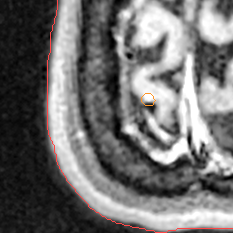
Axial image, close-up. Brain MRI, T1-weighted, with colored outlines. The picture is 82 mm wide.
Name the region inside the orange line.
The prescription isodose surface of an earlier Gamma Knife session (18 Gy, 75% line).
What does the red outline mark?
The external contour of the head.